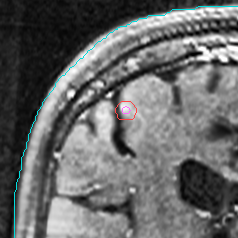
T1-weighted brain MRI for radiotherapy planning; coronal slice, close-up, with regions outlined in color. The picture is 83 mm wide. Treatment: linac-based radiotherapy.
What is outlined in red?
The combined planning target volume of several targets.
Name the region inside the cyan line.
The external contour of the head.
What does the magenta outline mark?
The gross tumor volume (GTV) of a metastasis in the right posterior frontal lobe.